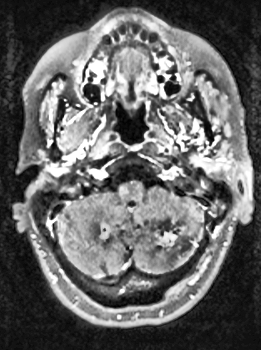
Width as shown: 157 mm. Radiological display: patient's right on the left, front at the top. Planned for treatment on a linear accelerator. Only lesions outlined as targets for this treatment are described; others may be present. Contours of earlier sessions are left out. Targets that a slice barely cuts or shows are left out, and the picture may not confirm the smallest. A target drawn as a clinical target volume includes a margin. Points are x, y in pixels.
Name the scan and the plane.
Brain MRI, T1-weighted, transverse image.
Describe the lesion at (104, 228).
In the right cerebellar hemisphere, a metastasis of 9 x 6 mm.
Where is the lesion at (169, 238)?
There is a metastasis in the left cerebellar hemisphere, 13 x 10 mm.
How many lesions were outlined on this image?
Two.